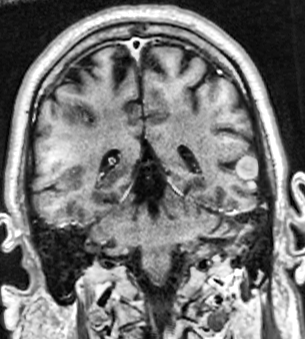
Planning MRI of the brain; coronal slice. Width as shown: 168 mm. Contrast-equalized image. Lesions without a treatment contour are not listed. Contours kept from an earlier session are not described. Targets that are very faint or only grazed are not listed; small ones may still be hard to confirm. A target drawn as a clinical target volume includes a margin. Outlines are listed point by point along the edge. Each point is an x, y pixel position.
Findings: A metastasis in the left posterior temporal lobe measures 14 x 13 mm; position: outline (244, 155) (250, 155) (257, 161) (258, 172) (253, 179) (246, 180) (237, 174) (236, 166). A metastasis in the left posterior temporal lobe measures 5 mm; position: outline (249, 181) (255, 181) (257, 184) (256, 188) (250, 189) (248, 187).
Impression: 2 targets described on this slice.